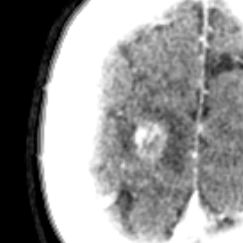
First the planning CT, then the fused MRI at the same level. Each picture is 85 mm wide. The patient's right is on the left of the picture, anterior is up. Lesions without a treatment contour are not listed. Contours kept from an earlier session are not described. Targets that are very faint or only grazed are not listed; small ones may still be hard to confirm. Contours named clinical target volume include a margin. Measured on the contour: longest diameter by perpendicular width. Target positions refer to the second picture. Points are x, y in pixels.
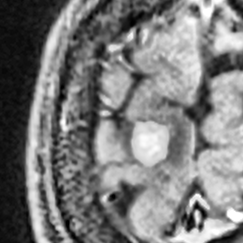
A metastasis in the right frontal lobe, 16 mm: (151, 140).